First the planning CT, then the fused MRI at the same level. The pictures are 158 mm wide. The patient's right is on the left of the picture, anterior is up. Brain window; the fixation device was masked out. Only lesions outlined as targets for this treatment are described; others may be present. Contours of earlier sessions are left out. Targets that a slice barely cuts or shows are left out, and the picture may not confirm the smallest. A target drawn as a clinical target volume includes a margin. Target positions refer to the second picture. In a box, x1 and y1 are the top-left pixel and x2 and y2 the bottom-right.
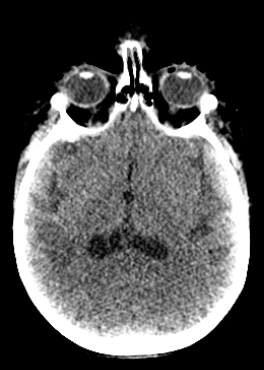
Right eye: box x1=66 y1=63 x2=108 y2=106.
Left eye: box x1=159 y1=62 x2=205 y2=108.
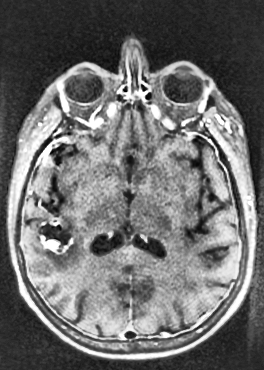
There is a metastasis in the right temporal lobe, 13 x 11 mm, at box x1=38 y1=150 x2=56 y2=169. A metastasis in the right temporal lobe, 23 x 19 mm: box x1=38 y1=220 x2=73 y2=255.